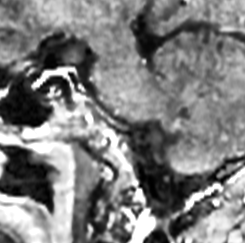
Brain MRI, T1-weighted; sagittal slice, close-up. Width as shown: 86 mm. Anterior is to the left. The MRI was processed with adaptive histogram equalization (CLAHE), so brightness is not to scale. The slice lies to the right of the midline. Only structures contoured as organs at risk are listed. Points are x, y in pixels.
The right optic nerve is at (22, 67). Position of the right optic tract: (64, 44). The brainstem is at (127, 87).